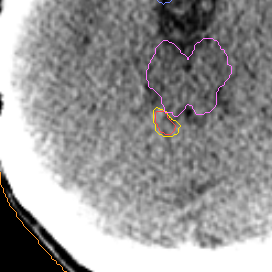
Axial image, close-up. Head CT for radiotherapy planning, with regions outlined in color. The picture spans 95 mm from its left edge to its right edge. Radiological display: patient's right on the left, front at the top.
{"red": "the gross tumor volume (GTV) of a metastasis in the right cerebellar hemisphere", "yellow": "the planning target volume (PTV)", "blue": "the optic chiasm", "orange": "the external contour of the head", "magenta": "the brainstem"}